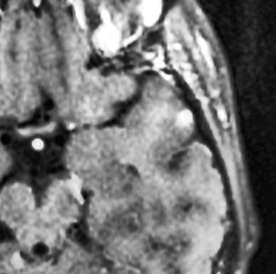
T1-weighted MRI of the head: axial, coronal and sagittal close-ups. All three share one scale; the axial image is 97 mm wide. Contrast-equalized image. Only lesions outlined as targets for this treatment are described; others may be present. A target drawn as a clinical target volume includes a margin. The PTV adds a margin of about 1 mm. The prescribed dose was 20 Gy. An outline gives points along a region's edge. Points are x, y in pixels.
Axial: 5 mm across and 6 mm from front to back, outline 188,108 193,112 193,121 180,128 177,114.
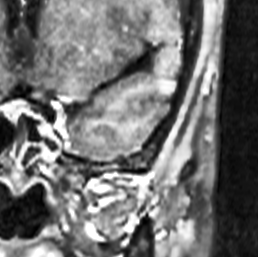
Coronal: 6 mm wide and 5 mm high, outline 160,81 176,84 173,97 159,96.
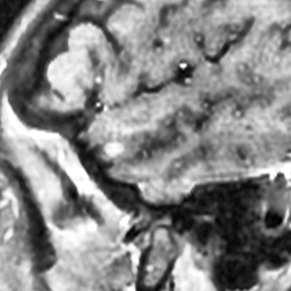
Sagittal: 6 mm from front to back and 5 mm high.
- The metastasis in the left temporal lobe measures 6 mm from side to side, 6 mm from front to back and 5 mm in height, with a volume of 0.10 mL.